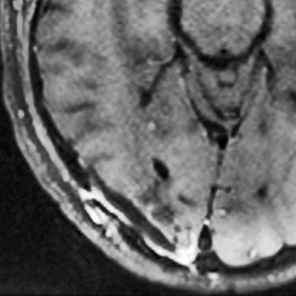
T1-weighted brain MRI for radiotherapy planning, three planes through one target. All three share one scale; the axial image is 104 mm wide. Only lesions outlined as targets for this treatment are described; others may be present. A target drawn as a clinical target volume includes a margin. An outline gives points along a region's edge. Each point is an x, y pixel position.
Axial: 3 mm across and 3 mm from front to back, outline (150, 122) (153, 122) (157, 128) (148, 132) (147, 125).
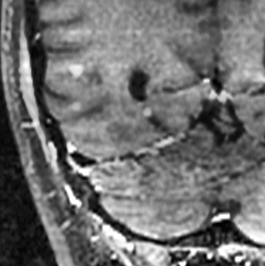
Coronal: 3 mm wide and 2 mm high, outline (143, 110) (151, 110) (151, 116) (143, 116).
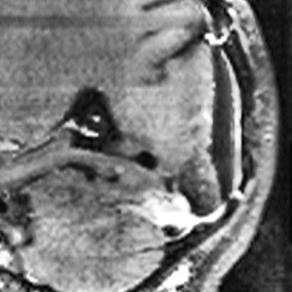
Sagittal: 3 mm from front to back and 2 mm high, outline (117, 167) (123, 167) (126, 173) (118, 175).
{"target": "metastasis in the right temporo-occipital region, 3 x 4 x 2 mm, 0.014 mL"}